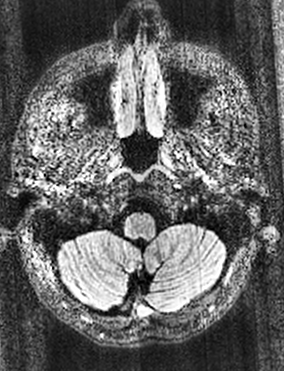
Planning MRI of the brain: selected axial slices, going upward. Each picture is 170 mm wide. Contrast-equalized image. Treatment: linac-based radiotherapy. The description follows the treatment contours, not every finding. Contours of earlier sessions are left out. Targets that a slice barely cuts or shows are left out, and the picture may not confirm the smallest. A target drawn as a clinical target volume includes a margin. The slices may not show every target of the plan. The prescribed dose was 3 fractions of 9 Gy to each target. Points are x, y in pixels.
A metastasis of 4 mm lies in the right cerebellar hemisphere.
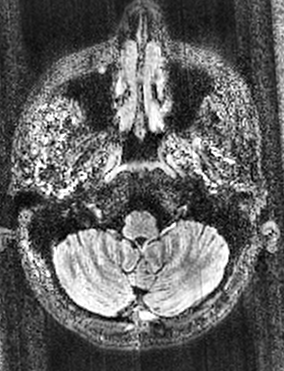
A metastasis of 5 mm lies in the right cerebellar hemisphere.
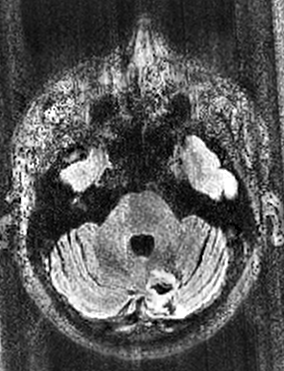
A resection cavity in the left posterior fossa, 36 x 26 mm: (163, 285).
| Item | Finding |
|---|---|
| Targets | 3, 8.1 mL in all |
| Largest | resection cavity in the left posterior fossa, 8.1 mL |